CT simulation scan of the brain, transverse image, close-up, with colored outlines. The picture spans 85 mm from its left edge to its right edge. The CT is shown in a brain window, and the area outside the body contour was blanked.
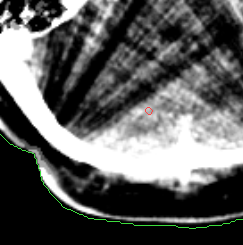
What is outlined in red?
The gross tumor volume (GTV) of a metastasis in the right cerebellar hemisphere.
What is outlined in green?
The external contour of the head.